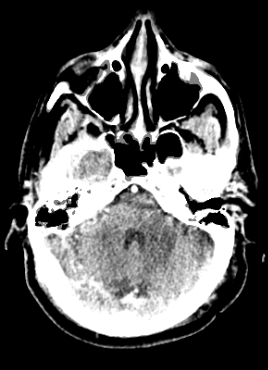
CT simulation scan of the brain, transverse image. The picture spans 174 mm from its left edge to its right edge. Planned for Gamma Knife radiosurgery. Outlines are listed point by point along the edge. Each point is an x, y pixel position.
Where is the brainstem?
outline 125,194 141,195 154,204 161,219 151,232 133,226 116,234 112,210